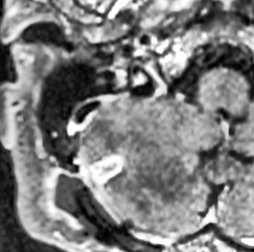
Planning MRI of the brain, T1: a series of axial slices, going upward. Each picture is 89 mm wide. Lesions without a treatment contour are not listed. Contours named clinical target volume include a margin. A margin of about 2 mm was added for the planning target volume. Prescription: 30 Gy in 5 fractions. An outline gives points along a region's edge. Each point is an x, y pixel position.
Axial: 14 mm across and 14 mm from front to back.
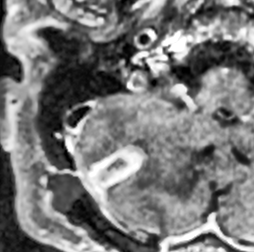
Axial: 21 mm across and 20 mm from front to back, outline 132,146 146,154 144,167 112,187 107,200 98,203 89,194 85,172 111,150.
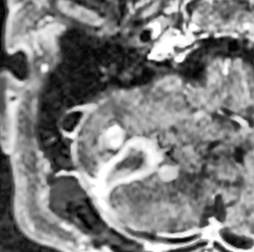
Axial: 32 mm across and 32 mm from front to back, outline 112,122 121,123 136,134 141,132 155,138 170,159 177,162 179,175 171,181 140,181 114,189 110,199 113,212 110,214 99,208 91,192 89,176 111,154 99,140 99,133.
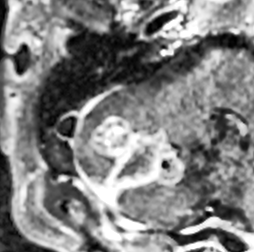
Axial: 34 mm across and 33 mm from front to back.
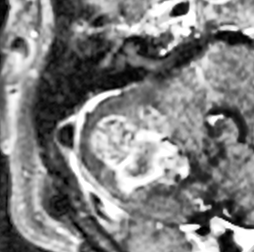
Axial: 36 mm across and 33 mm from front to back.
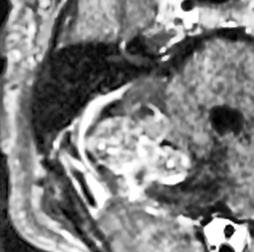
Axial: 38 mm across and 34 mm from front to back, outline 137,105 155,105 166,116 189,165 177,185 158,185 145,201 125,201 122,184 83,157 81,140 87,123.
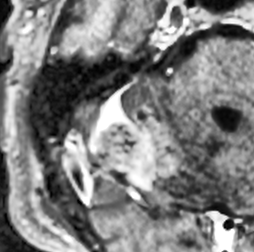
Axial: 31 mm across and 34 mm from front to back.
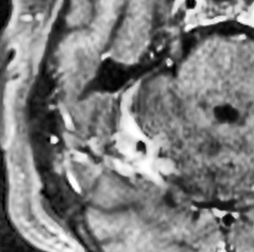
Axial: 25 mm across and 28 mm from front to back.
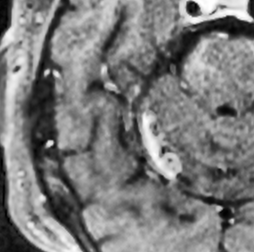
Axial: 16 mm across and 25 mm from front to back.
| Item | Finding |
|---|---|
| Target | clinical target volume in the right posterior fossa, 38 x 42 x 36 mm, 13.5 mL |